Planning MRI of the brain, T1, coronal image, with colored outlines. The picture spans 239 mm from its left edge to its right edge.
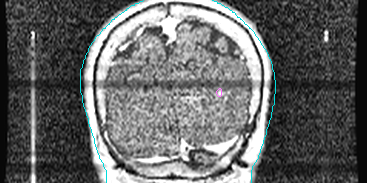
{"magenta": "the gross tumor volume (GTV) of a metastasis on the left", "cyan": "the external contour of the head"}